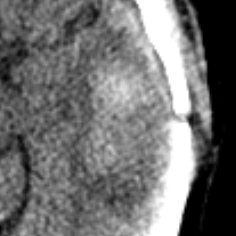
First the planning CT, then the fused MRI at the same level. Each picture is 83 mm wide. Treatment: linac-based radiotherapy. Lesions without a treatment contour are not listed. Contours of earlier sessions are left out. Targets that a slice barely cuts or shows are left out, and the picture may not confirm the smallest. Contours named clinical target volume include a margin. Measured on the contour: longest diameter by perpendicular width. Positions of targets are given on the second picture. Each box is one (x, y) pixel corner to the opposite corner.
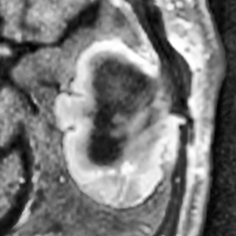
- There is a clinical target volume in the left temporal lobe, 60 x 46 mm, at box (56, 40) to (182, 209).